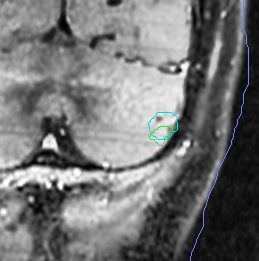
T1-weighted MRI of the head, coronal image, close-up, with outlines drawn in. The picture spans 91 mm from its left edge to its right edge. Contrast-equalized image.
- Green: the gross tumor volume (GTV) of a metastasis in the left posterior fossa.
- Cyan: the contour of a metastasis in the left cerebellar hemisphere, treated in an earlier session.
- Blue: the external contour of the head.